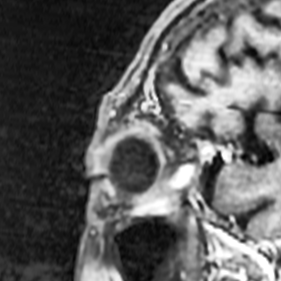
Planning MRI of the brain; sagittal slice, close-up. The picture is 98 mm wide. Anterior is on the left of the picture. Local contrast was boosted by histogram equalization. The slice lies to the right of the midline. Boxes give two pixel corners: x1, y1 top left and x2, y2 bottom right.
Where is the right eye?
box x1=93 y1=130 x2=155 y2=194